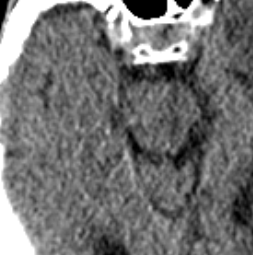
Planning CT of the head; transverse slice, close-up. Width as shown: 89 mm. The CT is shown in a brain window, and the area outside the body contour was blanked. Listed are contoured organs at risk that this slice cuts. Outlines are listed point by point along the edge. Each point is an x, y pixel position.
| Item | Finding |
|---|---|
| Brainstem | outline 141,80 184,80 197,89 200,118 186,133 182,154 147,154 123,130 123,97 |